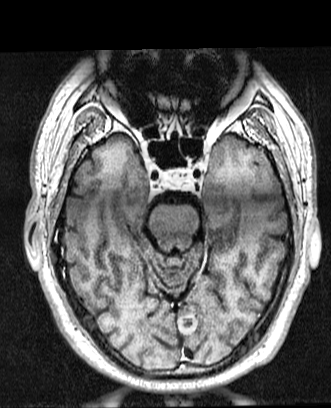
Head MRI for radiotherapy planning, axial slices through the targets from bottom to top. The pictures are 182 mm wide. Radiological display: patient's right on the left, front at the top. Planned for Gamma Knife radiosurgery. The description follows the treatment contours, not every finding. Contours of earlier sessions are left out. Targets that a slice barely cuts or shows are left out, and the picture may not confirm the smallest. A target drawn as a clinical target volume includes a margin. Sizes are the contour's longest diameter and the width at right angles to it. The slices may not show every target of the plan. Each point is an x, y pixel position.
A metastasis in the left occipital lobe measures 12 mm.
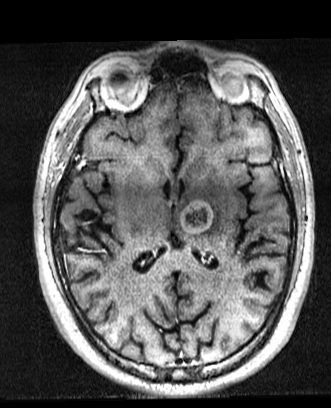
A metastasis in the left thalamus, 20 x 18 mm: (197, 218).
{"targets": "2, 4.1 mL in all", "largest": "metastasis in the left thalamus, 3.2 mL"}